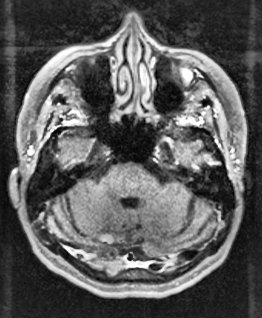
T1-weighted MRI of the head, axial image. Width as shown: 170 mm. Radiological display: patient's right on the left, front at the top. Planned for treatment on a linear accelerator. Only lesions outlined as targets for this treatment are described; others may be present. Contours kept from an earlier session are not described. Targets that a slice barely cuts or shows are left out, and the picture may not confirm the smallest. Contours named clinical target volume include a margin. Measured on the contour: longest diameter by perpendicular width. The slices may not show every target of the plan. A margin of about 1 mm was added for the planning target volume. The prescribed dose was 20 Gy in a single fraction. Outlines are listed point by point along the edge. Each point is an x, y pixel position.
A metastasis in the right cerebellar hemisphere measures 8 x 6 mm; position: outline 104,234 112,236 111,244 101,240 101,237.
{"targets": "1", "target": "metastasis in the right cerebellar hemisphere, 7 x 6 x 6 mm, 0.11 mL"}